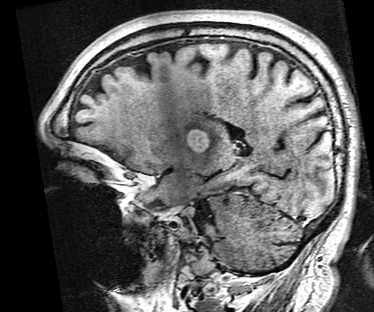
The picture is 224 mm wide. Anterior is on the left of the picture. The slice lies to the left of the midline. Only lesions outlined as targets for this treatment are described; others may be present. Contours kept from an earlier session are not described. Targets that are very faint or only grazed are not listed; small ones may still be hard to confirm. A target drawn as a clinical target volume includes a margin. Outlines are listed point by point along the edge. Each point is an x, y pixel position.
Sagittal image. Head MRI for radiotherapy planning. There is a metastasis in the left thalamus, 15 x 13 mm, at outline 193,130 202,130 209,136 210,146 208,150 195,153 190,148 187,138.